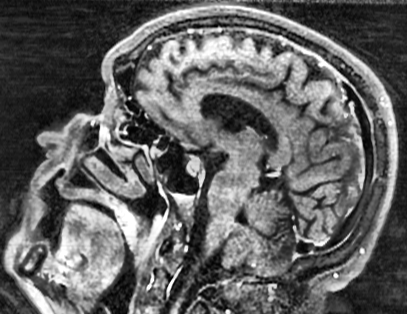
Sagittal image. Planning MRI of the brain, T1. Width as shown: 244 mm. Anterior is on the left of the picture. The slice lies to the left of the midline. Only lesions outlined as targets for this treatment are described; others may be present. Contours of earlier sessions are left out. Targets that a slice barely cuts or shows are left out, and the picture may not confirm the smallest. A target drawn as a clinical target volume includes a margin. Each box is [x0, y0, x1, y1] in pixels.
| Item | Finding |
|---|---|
| Target | metastasis in the left paracentral lobule, 3 mm, box [343, 113, 347, 118] |
| Left optic tract | box [210, 150, 218, 154] |
| Brainstem | box [201, 151, 260, 256] |
| Left optic nerve | box [186, 145, 196, 151] |